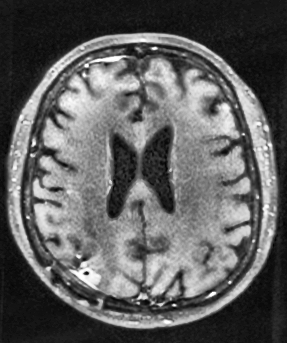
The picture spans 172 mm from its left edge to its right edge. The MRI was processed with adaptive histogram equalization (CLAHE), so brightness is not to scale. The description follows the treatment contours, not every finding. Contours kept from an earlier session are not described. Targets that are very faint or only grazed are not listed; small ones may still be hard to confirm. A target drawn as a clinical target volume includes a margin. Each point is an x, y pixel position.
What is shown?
Brain MRI, T1-weighted; transverse slice.
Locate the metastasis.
A metastasis in the right frontal lobe, 22 x 4 mm: (110, 58).